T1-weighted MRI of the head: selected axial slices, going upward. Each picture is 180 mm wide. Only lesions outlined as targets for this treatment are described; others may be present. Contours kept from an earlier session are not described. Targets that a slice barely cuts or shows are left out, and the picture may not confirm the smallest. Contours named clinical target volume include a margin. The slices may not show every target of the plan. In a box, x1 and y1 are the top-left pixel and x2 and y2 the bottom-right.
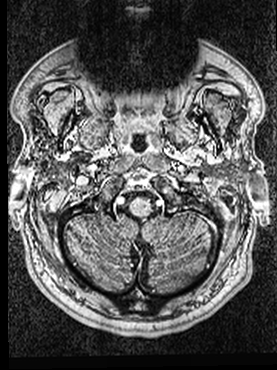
There is a metastasis in the left cerebellar hemisphere, 7 x 4 mm.
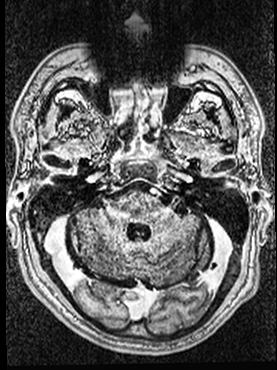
There is a lesion in the right internal auditory canal, 23 x 8 mm. A lesion of 20 x 8 mm lies in the left internal auditory canal.
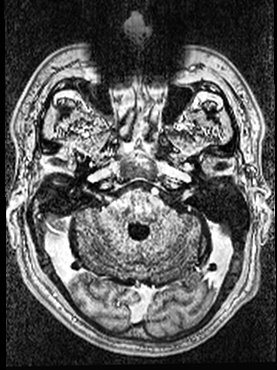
A lesion in the right internal auditory canal, 22 x 9 mm: box x1=83 y1=186 x2=114 y2=206. There is a lesion in the left internal auditory canal, 14 x 7 mm, at box x1=177 y1=191 x2=196 y2=204.
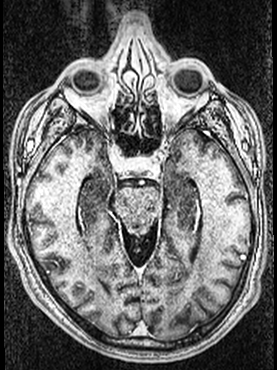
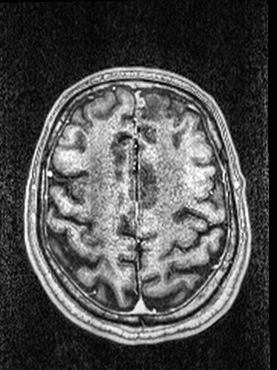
A metastasis of 8 mm lies in the left frontal lobe.
The largest target shown is the lesion in the right internal auditory canal, 0.57 mL.